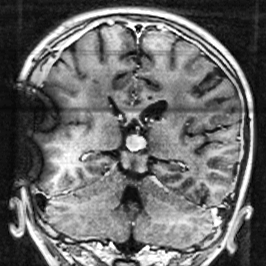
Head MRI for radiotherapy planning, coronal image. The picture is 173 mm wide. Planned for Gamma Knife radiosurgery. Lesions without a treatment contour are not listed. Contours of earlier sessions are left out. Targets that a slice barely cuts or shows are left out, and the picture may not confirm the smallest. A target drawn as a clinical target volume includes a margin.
Findings: There is a tumor in or next to the ventricles, 14 x 12 mm.
Impression: Tumor in or next to the ventricles.